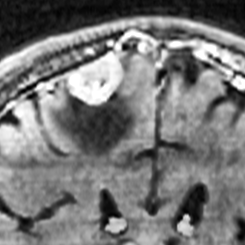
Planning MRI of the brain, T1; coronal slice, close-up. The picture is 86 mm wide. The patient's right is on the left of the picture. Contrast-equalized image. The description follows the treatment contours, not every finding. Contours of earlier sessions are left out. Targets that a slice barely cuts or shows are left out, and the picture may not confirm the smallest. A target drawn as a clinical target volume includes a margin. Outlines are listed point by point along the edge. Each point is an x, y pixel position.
Findings: A metastasis in the right frontal lobe, 20 x 16 mm: outline 105,54 118,60 122,79 107,100 87,106 73,92 68,75.
Impression: Metastasis in the right frontal lobe.